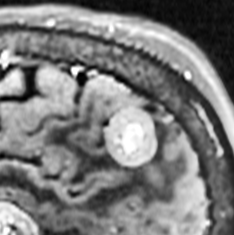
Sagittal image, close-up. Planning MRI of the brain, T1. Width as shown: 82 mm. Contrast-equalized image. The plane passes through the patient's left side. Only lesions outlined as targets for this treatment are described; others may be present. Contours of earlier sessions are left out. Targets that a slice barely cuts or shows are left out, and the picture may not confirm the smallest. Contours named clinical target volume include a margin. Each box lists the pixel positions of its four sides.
{"target": "metastasis in the left parietal lobe, 23 x 18 mm, box left=104, top=106, right=158, bottom=169"}